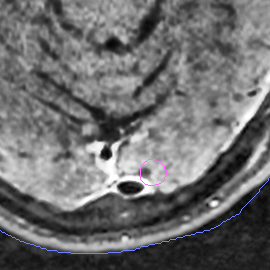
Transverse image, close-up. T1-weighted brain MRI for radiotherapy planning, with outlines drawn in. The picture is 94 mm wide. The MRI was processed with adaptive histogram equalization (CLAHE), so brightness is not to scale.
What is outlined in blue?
The external contour of the head.
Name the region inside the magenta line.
The prescription isodose surface of an earlier Gamma Knife session (20 Gy, 50% line).